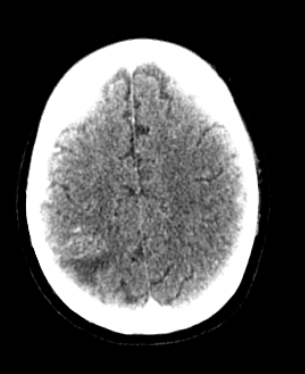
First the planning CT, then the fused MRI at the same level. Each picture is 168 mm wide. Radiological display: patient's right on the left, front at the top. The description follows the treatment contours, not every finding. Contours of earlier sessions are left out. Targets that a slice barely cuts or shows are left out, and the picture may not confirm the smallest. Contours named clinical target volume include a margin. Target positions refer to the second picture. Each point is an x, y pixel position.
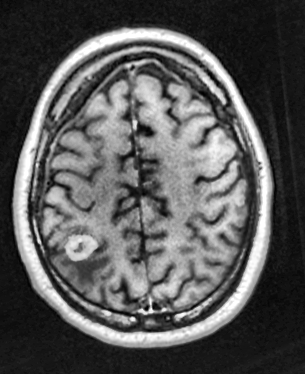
Findings: There is a metastasis in the right posterior parietal lobe, 18 x 14 mm, at (78, 248). A metastasis in the left supramarginal gyrus, 7 x 6 mm: (239, 199).